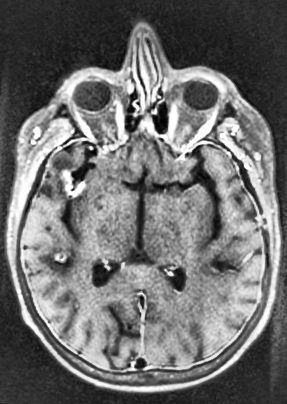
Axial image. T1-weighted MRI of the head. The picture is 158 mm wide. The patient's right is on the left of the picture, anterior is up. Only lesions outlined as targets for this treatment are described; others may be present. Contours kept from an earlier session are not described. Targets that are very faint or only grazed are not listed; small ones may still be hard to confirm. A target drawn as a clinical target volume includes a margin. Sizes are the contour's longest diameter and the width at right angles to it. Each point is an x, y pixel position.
There is a metastasis in the right temporal lobe, 16 x 13 mm, at (49, 165); (73, 188).